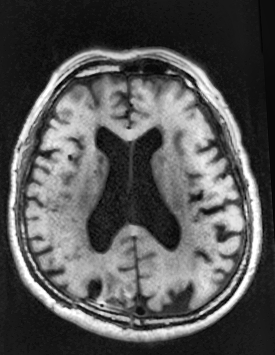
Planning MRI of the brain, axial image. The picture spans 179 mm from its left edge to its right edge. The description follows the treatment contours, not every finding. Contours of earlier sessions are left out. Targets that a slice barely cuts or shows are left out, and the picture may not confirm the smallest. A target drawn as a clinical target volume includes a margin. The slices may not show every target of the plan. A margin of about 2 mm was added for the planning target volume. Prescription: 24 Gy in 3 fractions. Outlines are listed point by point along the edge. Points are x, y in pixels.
There is a metastasis in the right parieto-occipital region, 18 x 17 mm, at outline 120,284 127,285 128,289 135,295 135,305 131,308 119,309 108,305 108,296 114,292.
One target was outlined. The metastasis in the right parieto-occipital region measures 19 mm from side to side, 17 mm from front to back and 13 mm in height, with a volume of 1.7 mL.